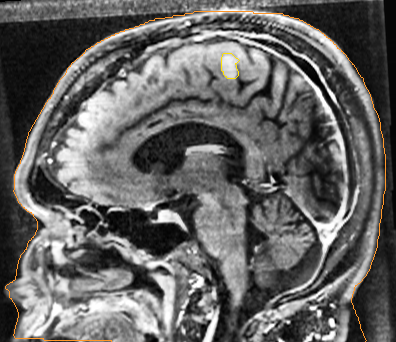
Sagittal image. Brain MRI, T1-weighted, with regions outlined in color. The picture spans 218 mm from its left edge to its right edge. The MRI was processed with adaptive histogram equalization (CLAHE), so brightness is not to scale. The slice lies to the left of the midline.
- Yellow: the gross tumor volume (GTV) of a metastasis in the left frontoparietal region.
- Orange: the external contour of the head.